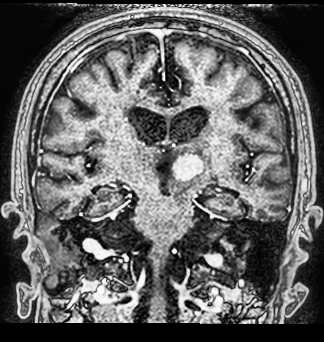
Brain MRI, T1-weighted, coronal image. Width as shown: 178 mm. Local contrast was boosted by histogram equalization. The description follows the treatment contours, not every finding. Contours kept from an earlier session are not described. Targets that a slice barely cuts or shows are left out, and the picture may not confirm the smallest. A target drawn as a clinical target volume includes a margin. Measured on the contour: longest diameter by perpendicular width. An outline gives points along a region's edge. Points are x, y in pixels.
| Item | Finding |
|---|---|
| Target | tumor on the left, 18 x 16 mm, outline (182, 155) (198, 155) (205, 166) (203, 173) (191, 181) (177, 181) (173, 163) |